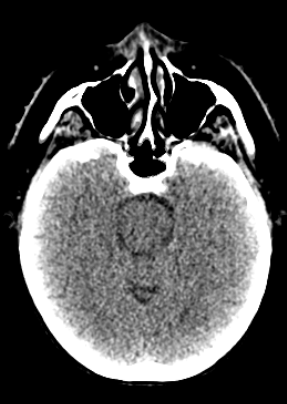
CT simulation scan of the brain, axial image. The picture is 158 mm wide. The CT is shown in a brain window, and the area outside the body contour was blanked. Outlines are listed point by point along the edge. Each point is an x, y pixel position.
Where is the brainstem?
outline 131,207 162,207 167,211 170,230 158,251 149,253 142,247 137,254 128,249 117,221 124,209